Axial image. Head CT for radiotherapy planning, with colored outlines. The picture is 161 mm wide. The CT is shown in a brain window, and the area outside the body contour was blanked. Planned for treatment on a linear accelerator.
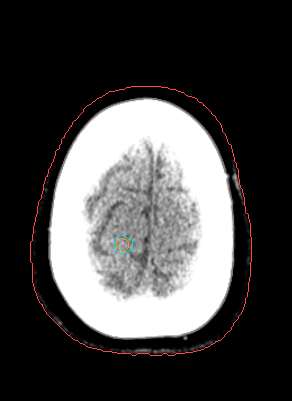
{"orange": "the gross tumor volume (GTV) of a metastasis in the right superior frontal lobe", "cyan": "the planning target volume (PTV)", "red": "the external contour of the head"}